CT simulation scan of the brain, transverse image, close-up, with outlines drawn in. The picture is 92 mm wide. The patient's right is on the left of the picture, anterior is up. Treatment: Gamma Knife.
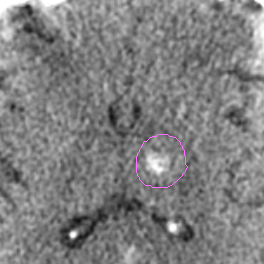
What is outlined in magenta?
The gross tumor volume (GTV) of a metastasis in the left thalamus.